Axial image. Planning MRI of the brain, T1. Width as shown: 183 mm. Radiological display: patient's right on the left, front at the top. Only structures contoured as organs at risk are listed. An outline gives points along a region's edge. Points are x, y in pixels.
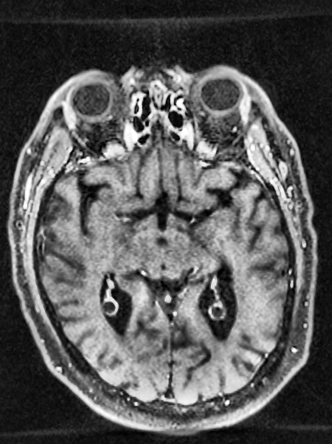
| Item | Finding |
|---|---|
| Left lens | outline 218,77 223,80 220,83 213,83 |
| Left optic tract | outline 178,220 186,224 188,227 190,227 192,229 192,232 193,234 187,233 186,231 183,230 177,224 |
| Right eye | outline 92,72 107,75 117,89 115,106 99,118 78,111 70,96 75,83 |
| Left eye | outline 211,67 230,69 242,81 243,101 228,117 208,117 194,103 194,82 |
| Brainstem | outline 141,228 152,229 161,241 173,229 184,229 209,258 173,281 165,277 155,280 129,267 117,255 118,248 |
| Right optic tract | outline 143,219 149,219 150,220 147,225 145,225 142,228 137,228 136,225 |